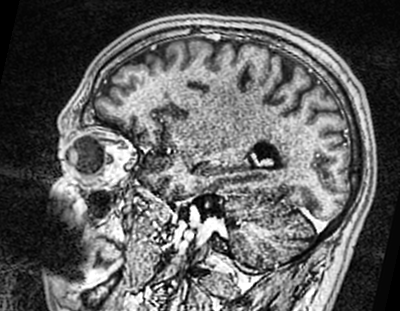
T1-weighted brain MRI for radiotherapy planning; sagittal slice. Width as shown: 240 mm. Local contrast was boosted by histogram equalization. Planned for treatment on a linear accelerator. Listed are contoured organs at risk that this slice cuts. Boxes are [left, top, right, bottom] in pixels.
- The right eye is at box [70, 135, 111, 179].
- Position of the right cochlea: box [198, 202, 206, 213].
- Right lens: box [73, 146, 82, 162].